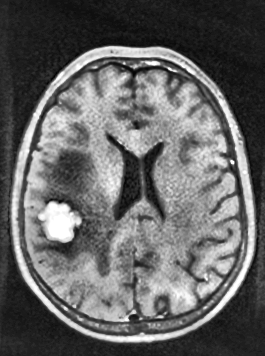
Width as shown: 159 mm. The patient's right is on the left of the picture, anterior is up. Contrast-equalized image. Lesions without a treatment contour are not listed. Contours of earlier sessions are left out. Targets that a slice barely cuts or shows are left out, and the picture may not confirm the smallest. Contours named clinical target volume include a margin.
{"study": "Planning MRI of the brain, T1; transverse slice", "target": "metastasis on the right, 26 x 22 mm"}